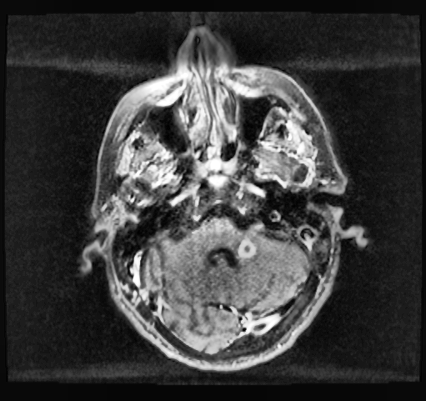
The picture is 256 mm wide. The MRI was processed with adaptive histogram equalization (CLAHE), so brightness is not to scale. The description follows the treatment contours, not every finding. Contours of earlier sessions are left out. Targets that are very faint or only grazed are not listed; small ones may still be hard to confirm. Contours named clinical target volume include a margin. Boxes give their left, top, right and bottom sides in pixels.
Axial image. T1-weighted brain MRI for radiotherapy planning. A metastasis in the left cerebellar hemisphere measures 12 x 10 mm; position: box left=238, top=239, right=256, bottom=258.